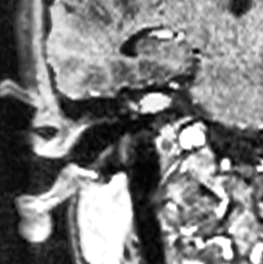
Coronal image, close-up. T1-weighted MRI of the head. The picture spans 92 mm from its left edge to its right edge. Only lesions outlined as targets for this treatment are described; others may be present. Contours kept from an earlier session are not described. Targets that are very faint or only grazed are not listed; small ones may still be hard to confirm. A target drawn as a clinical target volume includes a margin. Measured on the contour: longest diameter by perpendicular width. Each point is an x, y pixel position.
- There is a tumor in the region of the right internal auditory canal and cerebellopontine angle, 12 x 8 mm, at (151, 103).